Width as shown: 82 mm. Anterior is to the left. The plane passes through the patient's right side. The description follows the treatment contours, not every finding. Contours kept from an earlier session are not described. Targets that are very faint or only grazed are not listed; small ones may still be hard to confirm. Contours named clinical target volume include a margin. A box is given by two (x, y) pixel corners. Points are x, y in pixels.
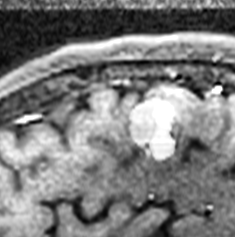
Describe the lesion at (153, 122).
In the right frontal lobe, a metastasis of 22 x 17 mm.
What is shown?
T1-weighted MRI of the head; sagittal slice, close-up.